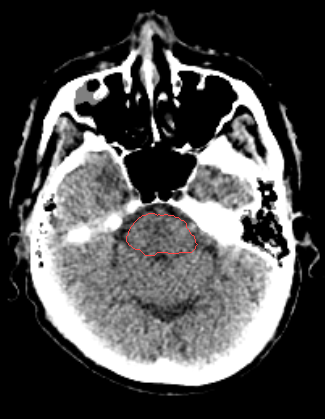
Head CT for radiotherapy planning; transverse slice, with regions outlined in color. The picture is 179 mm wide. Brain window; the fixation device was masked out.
- Red: the brainstem.